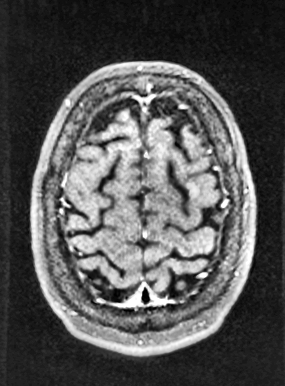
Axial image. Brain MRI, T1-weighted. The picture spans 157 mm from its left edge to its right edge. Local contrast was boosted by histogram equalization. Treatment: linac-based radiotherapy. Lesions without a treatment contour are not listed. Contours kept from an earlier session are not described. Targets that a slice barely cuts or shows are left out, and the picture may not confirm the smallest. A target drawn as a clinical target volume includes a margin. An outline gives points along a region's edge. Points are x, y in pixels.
- There is a metastasis in the left frontal lobe, 10 x 7 mm, at outline (189, 183) (192, 183) (198, 189) (198, 195) (193, 200) (190, 199) (190, 195) (185, 190).